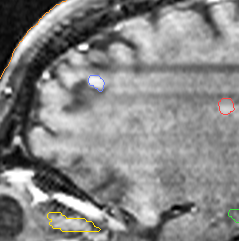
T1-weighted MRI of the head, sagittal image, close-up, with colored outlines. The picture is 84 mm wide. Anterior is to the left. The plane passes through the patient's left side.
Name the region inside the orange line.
The external contour of the head.
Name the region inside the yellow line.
The left optic nerve.
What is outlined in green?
The brainstem.
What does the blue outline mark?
The gross tumor volume (GTV) of a metastasis in the left frontal lobe.
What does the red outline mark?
The gross tumor volume (GTV) of a metastasis on the left.